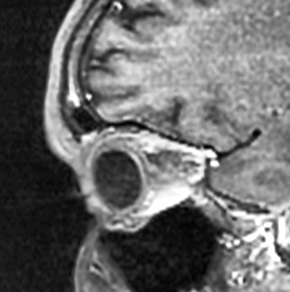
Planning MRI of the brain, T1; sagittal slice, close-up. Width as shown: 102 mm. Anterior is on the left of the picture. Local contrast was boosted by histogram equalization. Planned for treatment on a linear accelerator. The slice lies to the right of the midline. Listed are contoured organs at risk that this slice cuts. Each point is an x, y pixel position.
{"right eye": "(121, 179)"}